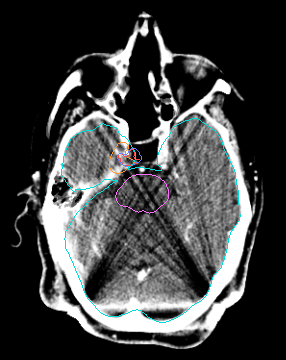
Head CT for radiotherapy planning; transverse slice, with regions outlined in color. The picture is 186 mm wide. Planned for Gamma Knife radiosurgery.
- Orange: the gross tumor volume (GTV) of a tumor at the right skull base.
- Red: the contour of a tumor at the right skull base, treated in an earlier session.
- Blue: the prescription isodose surface of an earlier Gamma Knife session (22 Gy, 50% line).
- Magenta: the brainstem.
- Cyan: the brain.